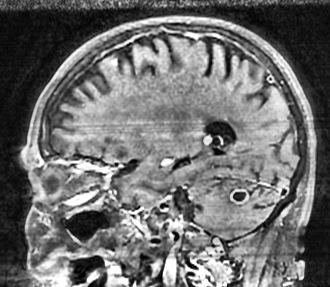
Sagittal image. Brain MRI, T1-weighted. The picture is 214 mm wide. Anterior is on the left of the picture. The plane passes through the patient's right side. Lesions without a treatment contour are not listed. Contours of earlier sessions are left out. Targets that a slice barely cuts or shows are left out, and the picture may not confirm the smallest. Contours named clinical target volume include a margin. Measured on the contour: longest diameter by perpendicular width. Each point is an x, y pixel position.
- There is a metastasis in the right frontal lobe, 6 mm, at (115, 59).
- A metastasis in the right cerebellar hemisphere measures 14 mm; position: (239, 195).
- The right eye is at (50, 182).
- Position of the right optic nerve: (88, 180).
- Position of the right lens: (39, 188).